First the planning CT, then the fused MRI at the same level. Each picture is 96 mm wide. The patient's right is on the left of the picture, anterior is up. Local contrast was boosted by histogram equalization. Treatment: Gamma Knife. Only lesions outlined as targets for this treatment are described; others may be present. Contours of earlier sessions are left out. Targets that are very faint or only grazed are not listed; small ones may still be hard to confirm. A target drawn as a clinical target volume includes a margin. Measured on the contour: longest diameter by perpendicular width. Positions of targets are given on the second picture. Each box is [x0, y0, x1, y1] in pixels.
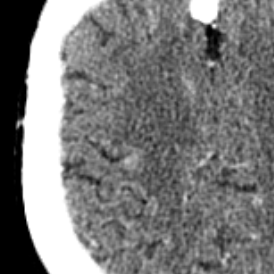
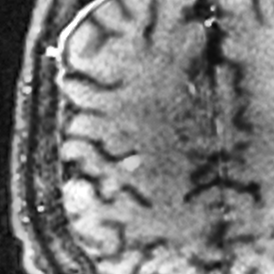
Findings: A metastasis in the right precentral gyrus, 6 mm: box [123, 158, 139, 173].